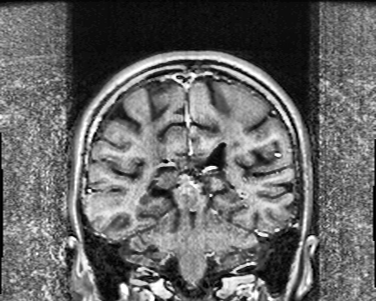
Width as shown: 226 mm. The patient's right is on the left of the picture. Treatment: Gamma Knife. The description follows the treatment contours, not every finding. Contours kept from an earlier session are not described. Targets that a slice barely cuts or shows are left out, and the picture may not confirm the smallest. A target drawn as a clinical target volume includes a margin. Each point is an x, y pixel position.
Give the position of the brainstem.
(192, 240)
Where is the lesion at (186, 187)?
There is a tumor, 19 x 16 mm.
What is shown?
Brain MRI, T1-weighted, coronal image.